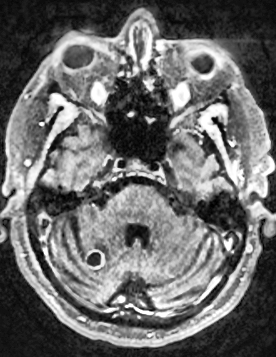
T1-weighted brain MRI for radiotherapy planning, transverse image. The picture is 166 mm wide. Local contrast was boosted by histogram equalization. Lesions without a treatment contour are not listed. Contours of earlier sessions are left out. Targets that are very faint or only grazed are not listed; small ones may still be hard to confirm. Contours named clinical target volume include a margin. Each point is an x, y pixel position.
In the right cerebellar hemisphere, a metastasis of 13 mm. Brainstem: (131, 202). The right eye is at (79, 54). Left lens: (193, 53).